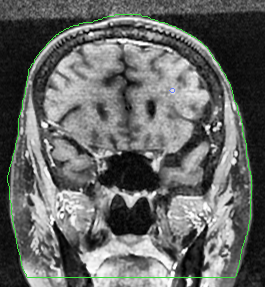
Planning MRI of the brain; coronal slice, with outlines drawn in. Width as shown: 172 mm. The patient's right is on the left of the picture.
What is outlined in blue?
The gross tumor volume (GTV) of a metastasis in the left frontal lobe.
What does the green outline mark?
The external contour of the head.